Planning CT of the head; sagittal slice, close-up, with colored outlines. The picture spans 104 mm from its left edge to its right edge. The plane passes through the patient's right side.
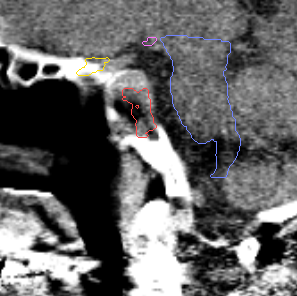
- Red: the gross tumor volume (GTV) of a tumor at the right skull base.
- Magenta: the right optic tract.
- Yellow: the right optic nerve.
- Blue: the brainstem.